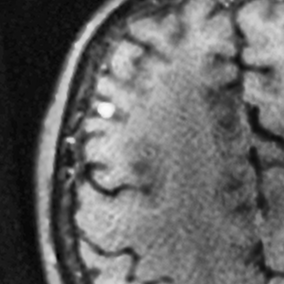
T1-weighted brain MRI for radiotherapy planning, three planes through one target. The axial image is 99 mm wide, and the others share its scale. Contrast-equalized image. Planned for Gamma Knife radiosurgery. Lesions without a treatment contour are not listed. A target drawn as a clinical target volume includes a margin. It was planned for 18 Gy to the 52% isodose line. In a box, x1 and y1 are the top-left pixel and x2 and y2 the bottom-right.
Axial: 6 mm across and 6 mm from front to back.
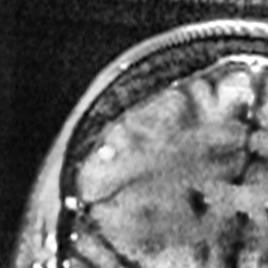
Coronal: 6 mm wide and 4 mm high.
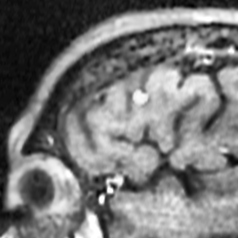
Sagittal: 6 mm from front to back and 5 mm high, box x1=132 y1=89 x2=149 y2=102.
{"target": "metastasis in the right frontal lobe, 6 x 6 x 5 mm, 0.08 mL"}